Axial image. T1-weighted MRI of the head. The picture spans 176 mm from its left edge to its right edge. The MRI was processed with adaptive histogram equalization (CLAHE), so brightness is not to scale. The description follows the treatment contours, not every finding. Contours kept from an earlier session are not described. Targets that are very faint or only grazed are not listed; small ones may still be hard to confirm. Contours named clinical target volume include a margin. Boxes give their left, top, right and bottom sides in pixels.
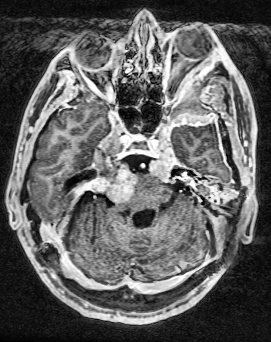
A tumor on the right, 56 x 37 mm: box left=81, top=117, right=137, bottom=203.